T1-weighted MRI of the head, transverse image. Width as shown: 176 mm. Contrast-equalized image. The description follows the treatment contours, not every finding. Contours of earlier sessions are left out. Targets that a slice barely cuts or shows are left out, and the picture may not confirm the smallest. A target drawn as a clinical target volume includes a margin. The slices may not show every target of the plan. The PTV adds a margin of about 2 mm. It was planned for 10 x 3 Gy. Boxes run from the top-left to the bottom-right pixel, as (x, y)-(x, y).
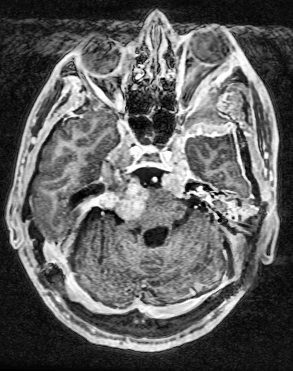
A tumor on the right measures 57 x 36 mm; position: box (88, 126)-(148, 220).
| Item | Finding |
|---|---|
| Targets | 1 |
| Target | tumor on the right, 42 x 69 x 71 mm, 34.4 mL |
| Nearby organ at risk | brainstem, touching |